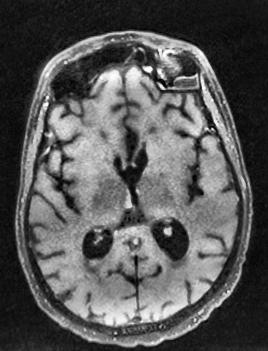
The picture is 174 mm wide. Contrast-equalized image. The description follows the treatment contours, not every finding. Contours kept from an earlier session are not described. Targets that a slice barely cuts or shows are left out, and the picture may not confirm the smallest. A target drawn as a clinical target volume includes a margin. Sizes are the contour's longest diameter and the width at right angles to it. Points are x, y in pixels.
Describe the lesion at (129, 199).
A tumor in or next to the ventricles measures 10 x 6 mm.
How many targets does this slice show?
Two.
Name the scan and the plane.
Head MRI for radiotherapy planning; transverse slice.
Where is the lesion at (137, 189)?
There is a tumor in or next to the ventricles, 4 mm.